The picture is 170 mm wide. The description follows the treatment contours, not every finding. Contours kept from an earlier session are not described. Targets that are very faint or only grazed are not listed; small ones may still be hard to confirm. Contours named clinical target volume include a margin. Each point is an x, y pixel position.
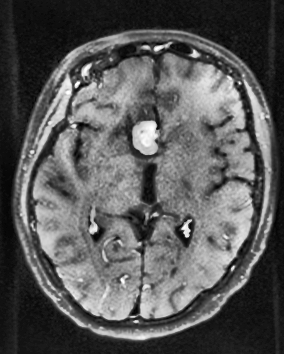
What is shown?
T1-weighted MRI of the head; axial slice.
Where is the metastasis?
There is a metastasis in the corpus callosum, 22 x 18 mm, at (146, 138).